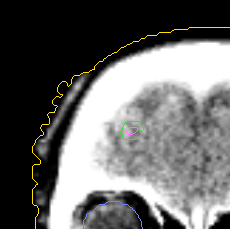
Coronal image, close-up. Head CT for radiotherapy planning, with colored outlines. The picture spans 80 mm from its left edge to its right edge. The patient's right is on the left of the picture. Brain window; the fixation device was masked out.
{"magenta": "the gross tumor volume (GTV) of a metastasis in the right anterior frontal lobe", "green": "the planning target volume (PTV)", "blue": "the right eye", "yellow": "the external contour of the head"}